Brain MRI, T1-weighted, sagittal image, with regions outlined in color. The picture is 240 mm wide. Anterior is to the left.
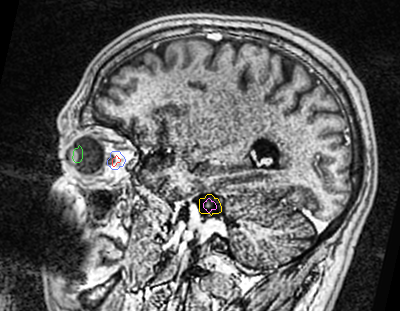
- Magenta: the gross tumor volume (GTV) of a lesion in the right internal auditory canal.
- Yellow: the planning target volume (PTV).
- Blue: the planning risk volume of the optic apparatus, which adds a margin to it.
- Red: the optic apparatus.
- Green: the right lens.